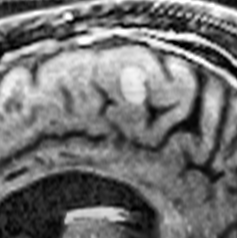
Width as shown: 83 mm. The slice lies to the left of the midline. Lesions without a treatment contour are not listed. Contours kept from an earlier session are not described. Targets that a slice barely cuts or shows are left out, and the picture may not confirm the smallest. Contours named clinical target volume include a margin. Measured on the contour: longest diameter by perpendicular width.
Findings: T1-weighted brain MRI for radiotherapy planning; sagittal slice, close-up. In the left frontoparietal region, a metastasis of 15 x 11 mm.
Impression: Metastasis in the left frontoparietal region.